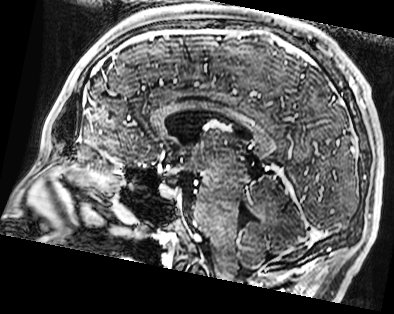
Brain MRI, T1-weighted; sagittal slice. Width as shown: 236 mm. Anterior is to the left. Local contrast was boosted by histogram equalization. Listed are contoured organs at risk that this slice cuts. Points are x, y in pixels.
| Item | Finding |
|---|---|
| Brainstem | (223, 185) |
| Optic chiasm | (195, 168) |